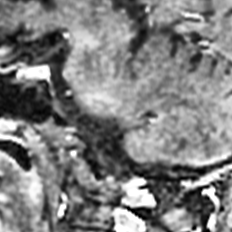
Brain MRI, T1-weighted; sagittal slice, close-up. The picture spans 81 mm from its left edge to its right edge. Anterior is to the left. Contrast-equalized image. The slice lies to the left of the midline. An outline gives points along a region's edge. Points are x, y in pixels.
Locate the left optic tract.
outline 30,33 39,33 42,36 42,39 34,42 32,39 29,38
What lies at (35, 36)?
The left optic tract.
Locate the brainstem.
outline 88,16 125,16 137,37 132,82 144,113 136,120 118,111 81,113 72,104 68,47 54,26